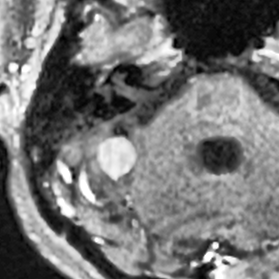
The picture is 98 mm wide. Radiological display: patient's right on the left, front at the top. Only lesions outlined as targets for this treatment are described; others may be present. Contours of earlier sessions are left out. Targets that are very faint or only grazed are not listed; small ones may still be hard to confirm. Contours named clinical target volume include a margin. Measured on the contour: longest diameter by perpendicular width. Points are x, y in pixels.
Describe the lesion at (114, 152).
There is a metastasis in the right cerebellar hemisphere, 16 x 14 mm.
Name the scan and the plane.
Transverse image, close-up. Planning MRI of the brain, T1.
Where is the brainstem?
(218, 103)